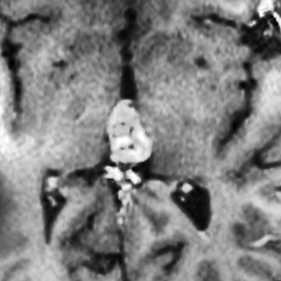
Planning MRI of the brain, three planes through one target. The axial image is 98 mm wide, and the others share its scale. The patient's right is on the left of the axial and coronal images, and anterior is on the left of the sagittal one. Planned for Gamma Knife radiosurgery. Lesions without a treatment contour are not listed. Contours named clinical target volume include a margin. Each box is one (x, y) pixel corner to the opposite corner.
Axial: 15 mm across and 25 mm from front to back, box (108, 99) to (152, 171).
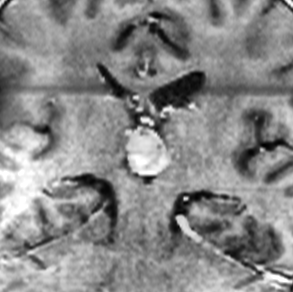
Coronal: 15 mm wide and 11 mm high (largest piece).
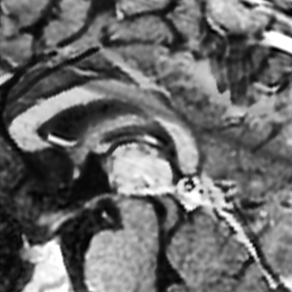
Sagittal: 26 mm from front to back and 12 mm high (largest piece).
{"target": "tumor in or next to the ventricles, 16 x 26 x 19 mm, 3.1 mL", "nearby organ at risk": "brainstem, 2 mm away"}